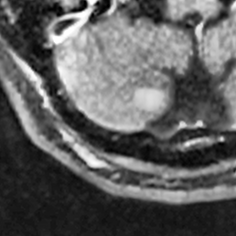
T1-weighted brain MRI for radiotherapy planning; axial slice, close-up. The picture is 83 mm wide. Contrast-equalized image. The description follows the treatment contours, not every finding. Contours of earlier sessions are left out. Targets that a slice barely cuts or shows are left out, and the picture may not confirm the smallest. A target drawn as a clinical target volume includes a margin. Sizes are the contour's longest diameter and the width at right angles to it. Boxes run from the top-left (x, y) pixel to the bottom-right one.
A metastasis in the right cerebellar hemisphere, 10 x 8 mm: box (135, 91) to (164, 110).